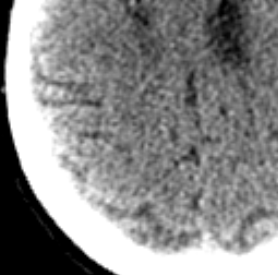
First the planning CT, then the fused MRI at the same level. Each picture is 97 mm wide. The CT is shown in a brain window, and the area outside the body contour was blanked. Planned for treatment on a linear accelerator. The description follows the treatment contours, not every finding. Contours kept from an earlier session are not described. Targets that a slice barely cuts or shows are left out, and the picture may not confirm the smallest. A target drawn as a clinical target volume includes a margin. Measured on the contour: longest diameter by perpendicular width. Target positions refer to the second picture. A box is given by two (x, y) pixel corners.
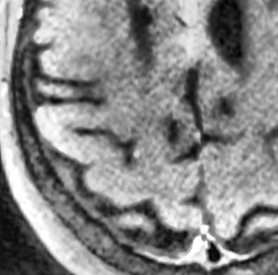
- There is a metastasis in the right precentral gyrus, 4 mm, at box (130, 150)-(139, 159).